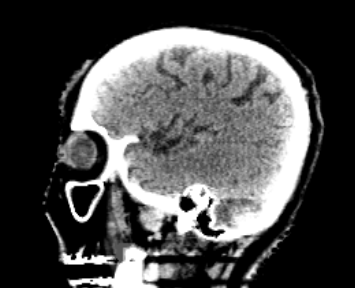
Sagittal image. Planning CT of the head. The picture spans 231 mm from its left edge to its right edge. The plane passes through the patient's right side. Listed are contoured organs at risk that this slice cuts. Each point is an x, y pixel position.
Position of the right eye: (79, 151). Right lens: (67, 149).